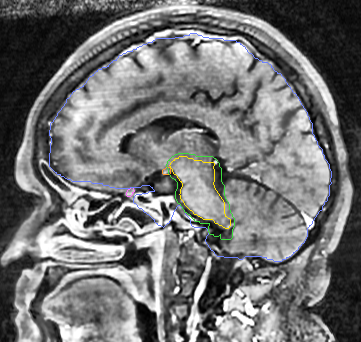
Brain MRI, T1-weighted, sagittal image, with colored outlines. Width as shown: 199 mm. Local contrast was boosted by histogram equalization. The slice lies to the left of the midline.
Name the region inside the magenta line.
The optic chiasm.
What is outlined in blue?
The brain.
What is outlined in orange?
The left optic tract.
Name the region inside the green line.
The planning risk volume of the brainstem, which adds a margin to it.
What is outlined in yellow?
The brainstem.